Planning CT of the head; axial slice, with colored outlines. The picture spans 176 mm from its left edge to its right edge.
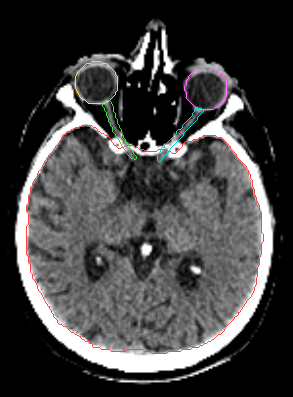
{"yellow": "the right eye", "red": "the brain", "green": "the right optic nerve", "magenta": "the left eye", "cyan": "the left optic nerve"}